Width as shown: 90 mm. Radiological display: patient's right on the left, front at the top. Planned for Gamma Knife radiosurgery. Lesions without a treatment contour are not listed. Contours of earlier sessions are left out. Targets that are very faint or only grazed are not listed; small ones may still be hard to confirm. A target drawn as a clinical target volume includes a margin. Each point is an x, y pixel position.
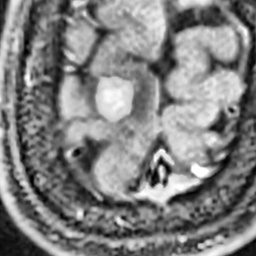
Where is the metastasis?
There is a metastasis in the right frontal lobe, 16 mm, at (115, 95).
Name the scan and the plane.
Axial image, close-up. Brain MRI, T1-weighted.